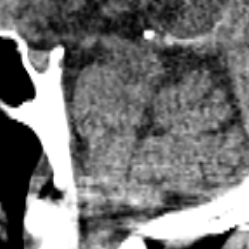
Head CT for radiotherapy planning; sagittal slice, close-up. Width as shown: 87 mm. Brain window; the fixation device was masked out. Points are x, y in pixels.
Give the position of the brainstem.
(115, 88)